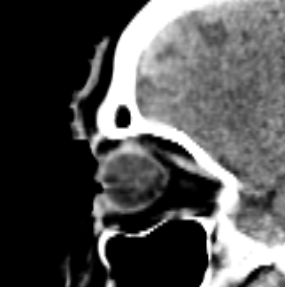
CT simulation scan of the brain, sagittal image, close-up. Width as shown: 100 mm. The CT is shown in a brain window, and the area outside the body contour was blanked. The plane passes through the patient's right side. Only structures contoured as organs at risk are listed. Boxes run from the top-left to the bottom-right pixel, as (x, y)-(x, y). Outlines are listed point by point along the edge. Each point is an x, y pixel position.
The right eye is at box (99, 148)-(164, 211). The right optic nerve is at outline (163, 159) (168, 160) (173, 171) (177, 174) (180, 174) (183, 179) (189, 180) (187, 185) (182, 185) (178, 182) (175, 177) (172, 177) (170, 174) (166, 174) (162, 170) (161, 162).